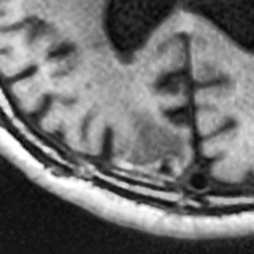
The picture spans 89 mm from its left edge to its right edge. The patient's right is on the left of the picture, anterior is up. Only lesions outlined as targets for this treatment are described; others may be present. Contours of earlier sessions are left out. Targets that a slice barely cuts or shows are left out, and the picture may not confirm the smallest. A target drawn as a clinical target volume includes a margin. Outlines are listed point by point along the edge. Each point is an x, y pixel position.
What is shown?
Planning MRI of the brain; axial slice, close-up.
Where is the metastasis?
A metastasis in the right parieto-occipital region measures 16 x 15 mm; position: outline 163,141 176,141 179,146 187,147 190,166 179,182 155,177 146,170 149,150.